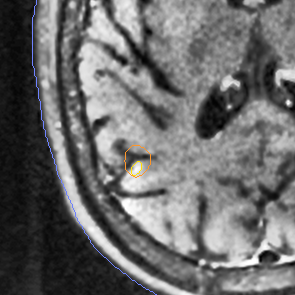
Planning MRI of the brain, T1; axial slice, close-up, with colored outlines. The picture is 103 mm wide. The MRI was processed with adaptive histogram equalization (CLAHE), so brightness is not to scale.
- Orange: the prescription isodose surface of an earlier Gamma Knife session (18 Gy, 50% line).
- Yellow: the contour of a metastasis in the right parietal lobe, treated in an earlier session.
- Blue: the external contour of the head.